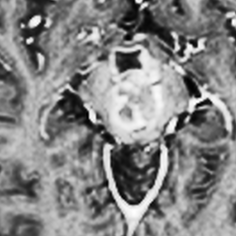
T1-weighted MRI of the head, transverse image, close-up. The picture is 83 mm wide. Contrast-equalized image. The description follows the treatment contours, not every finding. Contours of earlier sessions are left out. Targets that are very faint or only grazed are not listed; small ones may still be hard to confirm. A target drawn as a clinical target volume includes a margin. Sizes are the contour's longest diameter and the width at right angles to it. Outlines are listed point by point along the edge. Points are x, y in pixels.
- There is a tumor, 33 x 23 mm, at outline 112,46 144,46 157,57 166,106 147,134 118,134 110,122 112,109 117,107.
- The brainstem is at outline 106,58 112,60 112,69 116,72 114,91 118,107 112,112 112,121 119,132 148,132 157,121 164,103 164,96 157,84 157,64 167,60 184,73 191,88 189,106 162,130 151,146 117,144 103,115 76,94 78,84.
- The right optic tract is at outline 110,46 112,53 97,68 92,67 92,59 95,58 103,48.
- Position of the left optic tract: outline 166,48 171,48 178,55 180,59 179,66 173,62 169,62 162,55 162,50.